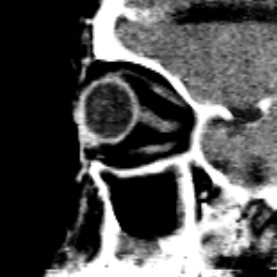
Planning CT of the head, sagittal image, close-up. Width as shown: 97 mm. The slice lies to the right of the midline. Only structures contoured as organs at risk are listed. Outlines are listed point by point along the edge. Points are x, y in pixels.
- The right optic nerve is at outline 143,113 149,113 156,117 167,117 173,125 161,130 157,126 148,124 146,121 147,118.
- Right eye: outline 90,75 112,75 136,98 136,126 112,148 80,144 65,124 68,92.